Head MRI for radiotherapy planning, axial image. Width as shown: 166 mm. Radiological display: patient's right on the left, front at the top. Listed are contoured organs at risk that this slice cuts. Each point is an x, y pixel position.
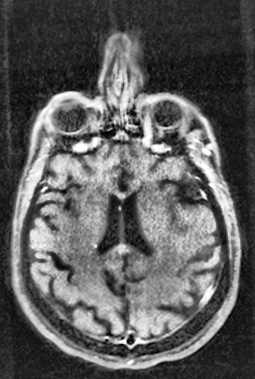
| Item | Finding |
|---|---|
| Right eye | (71, 115) |
| Right lens | (70, 105) |
| Left eye | (166, 114) |